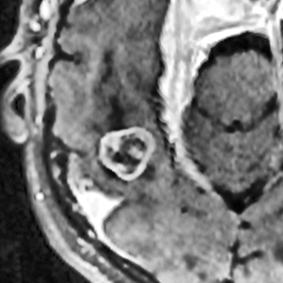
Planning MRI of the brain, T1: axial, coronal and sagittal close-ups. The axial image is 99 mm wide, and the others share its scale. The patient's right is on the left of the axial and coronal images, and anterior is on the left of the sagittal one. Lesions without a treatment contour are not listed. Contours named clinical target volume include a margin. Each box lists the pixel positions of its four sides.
Axial: 20 mm across and 18 mm from front to back, box left=99, top=128, right=155, bottom=180.
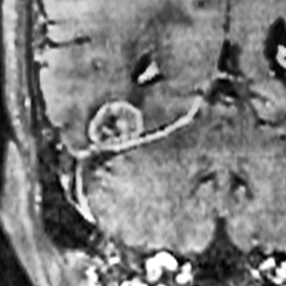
Coronal: 19 mm wide and 15 mm high.
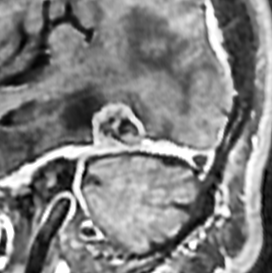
Sagittal: 18 mm from front to back and 17 mm high, box left=92, top=102, right=144, bottom=150.
Target: a metastasis in the right temporal lobe, 20 x 18 x 17 mm (transverse, anteroposterior, craniocaudal), 2.7 mL.